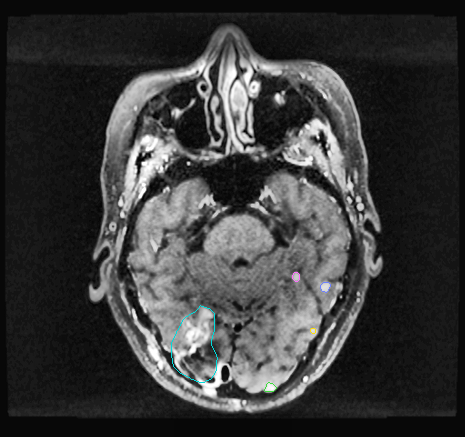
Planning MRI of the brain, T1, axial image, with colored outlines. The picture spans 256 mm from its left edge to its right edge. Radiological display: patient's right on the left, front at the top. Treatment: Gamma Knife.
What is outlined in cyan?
The target contour of a surgical cavity on the right.
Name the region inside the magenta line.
The gross tumor volume (GTV) of a metastasis on the left.
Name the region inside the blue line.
The gross tumor volume (GTV) of a metastasis in the left temporal lobe.
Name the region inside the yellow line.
The gross tumor volume (GTV) of a metastasis on the left.
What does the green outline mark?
The gross tumor volume (GTV) of a metastasis in the left occipital region.